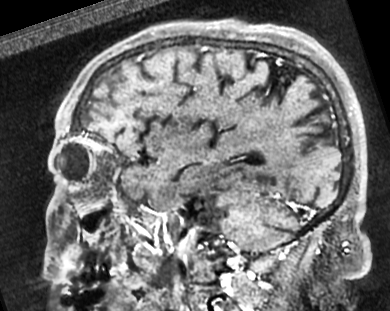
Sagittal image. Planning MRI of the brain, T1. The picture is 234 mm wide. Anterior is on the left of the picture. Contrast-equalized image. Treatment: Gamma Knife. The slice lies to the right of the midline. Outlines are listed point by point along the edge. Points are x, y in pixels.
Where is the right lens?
outline 60,159 64,163 64,171 61,174 58,174 56,171 56,161
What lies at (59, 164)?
The right lens.
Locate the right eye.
outline 67,139 80,141 94,156 93,175 77,188 54,185 45,171 50,147